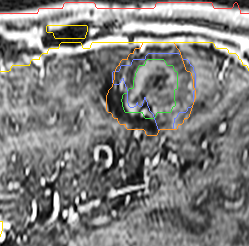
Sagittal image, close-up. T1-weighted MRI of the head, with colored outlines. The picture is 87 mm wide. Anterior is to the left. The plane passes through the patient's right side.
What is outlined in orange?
The planning target volume (PTV).
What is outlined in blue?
The region of high FLAIR signal.
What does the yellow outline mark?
The brain.
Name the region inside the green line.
The gross tumor volume (GTV) of a tumor in the right frontoparietal region.
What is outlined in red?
The external contour of the head.